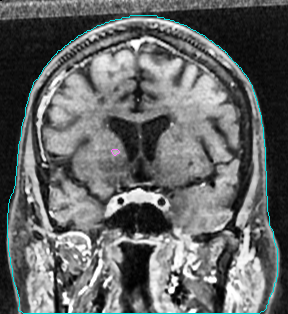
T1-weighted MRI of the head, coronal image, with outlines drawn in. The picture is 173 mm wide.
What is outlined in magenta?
The gross tumor volume (GTV) of a metastasis in the right deep gray matter region.
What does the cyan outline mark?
The external contour of the head.